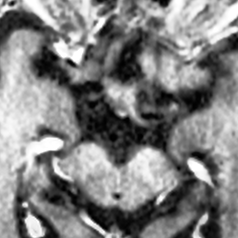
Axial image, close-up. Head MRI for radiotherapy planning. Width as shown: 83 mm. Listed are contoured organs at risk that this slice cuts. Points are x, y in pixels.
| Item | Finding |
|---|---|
| Brainstem | (147, 175) |
| Optic chiasm | (132, 90) |
| Left optic nerve | (216, 10) |
| Left optic tract | (157, 120) |